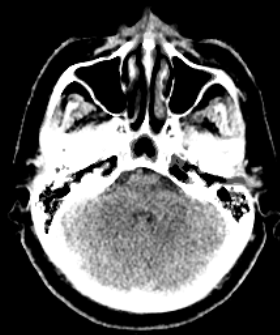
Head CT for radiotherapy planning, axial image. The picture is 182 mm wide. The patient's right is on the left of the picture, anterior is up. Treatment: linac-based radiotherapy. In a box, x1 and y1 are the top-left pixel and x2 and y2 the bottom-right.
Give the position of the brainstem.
box x1=114 y1=172 x2=169 y2=210